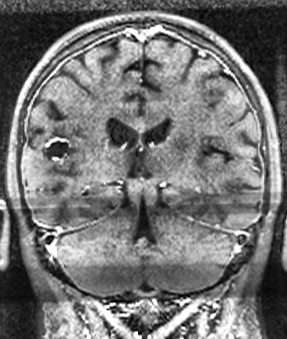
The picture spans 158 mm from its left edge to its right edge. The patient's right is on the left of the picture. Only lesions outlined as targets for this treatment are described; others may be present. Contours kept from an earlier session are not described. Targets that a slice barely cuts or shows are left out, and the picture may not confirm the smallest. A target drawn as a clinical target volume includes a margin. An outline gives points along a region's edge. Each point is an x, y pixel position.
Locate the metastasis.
A metastasis in the right temporal lobe, 18 x 15 mm: outline 50,138 63,138 73,143 74,153 64,165 56,165 43,156 41,149.
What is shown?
T1-weighted brain MRI for radiotherapy planning; coronal slice.